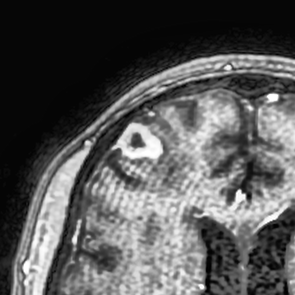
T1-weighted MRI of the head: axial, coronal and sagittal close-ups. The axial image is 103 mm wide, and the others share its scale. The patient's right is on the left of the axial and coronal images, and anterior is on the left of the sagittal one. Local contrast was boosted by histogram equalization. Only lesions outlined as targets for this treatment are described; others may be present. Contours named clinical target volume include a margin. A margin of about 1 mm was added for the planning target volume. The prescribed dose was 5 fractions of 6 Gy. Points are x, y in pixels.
Axial: 16 mm across and 13 mm from front to back, (136, 140).
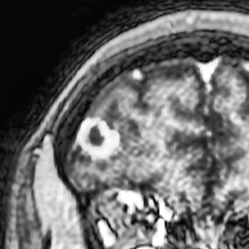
Coronal: 15 mm wide and 14 mm high, (96, 138).
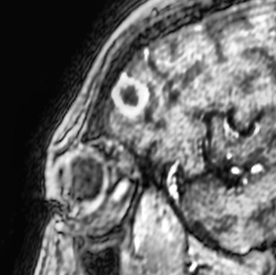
Sagittal: 13 mm from front to back and 15 mm high, (130, 97).
Target: a metastasis in the right frontal lobe, 16 x 13 x 15 mm (transverse, anteroposterior, craniocaudal), 1.2 mL.